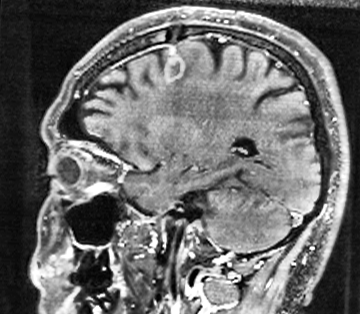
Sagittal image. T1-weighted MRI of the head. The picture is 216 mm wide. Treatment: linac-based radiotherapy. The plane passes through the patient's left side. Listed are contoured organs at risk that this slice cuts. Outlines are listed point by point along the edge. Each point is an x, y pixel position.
Position of the left eye: outline 66,150 79,150 91,162 91,173 82,185 65,185 55,176 55,161. The left optic nerve is at outline 94,166 109,166 111,172 96,170.